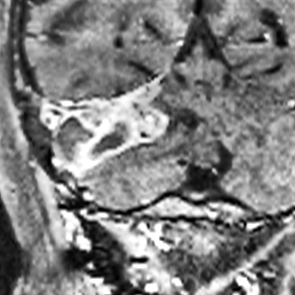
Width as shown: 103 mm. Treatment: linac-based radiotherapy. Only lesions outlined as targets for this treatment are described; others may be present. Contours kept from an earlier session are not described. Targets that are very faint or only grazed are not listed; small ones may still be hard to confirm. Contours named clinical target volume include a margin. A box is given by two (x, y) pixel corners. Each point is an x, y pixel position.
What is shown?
T1-weighted brain MRI for radiotherapy planning, coronal image, close-up.
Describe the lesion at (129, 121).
There is a clinical target volume in the right posterior fossa, 49 x 30 mm.